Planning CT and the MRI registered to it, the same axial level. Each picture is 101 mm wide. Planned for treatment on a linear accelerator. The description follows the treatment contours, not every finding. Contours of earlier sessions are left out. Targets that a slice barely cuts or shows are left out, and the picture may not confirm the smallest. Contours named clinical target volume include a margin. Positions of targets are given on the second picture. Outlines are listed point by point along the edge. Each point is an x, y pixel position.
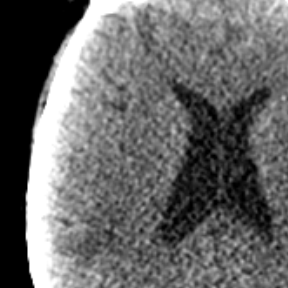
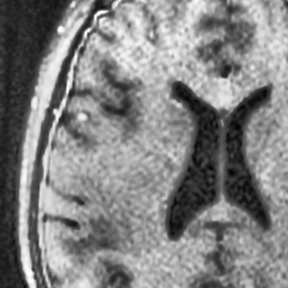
- A metastasis in the right frontotemporal region, 4 mm: outline (80, 112) (88, 115) (86, 123) (77, 120).
- A metastasis in the right frontal lobe measures 4 mm; position: outline (179, 99) (185, 102) (184, 110) (174, 107).